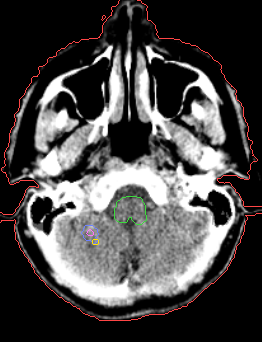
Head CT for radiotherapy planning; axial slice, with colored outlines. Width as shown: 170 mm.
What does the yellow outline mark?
The planning target volume (PTV).
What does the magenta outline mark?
The gross tumor volume (GTV) of a metastasis in the right cerebellar hemisphere.
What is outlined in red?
The external contour of the head.
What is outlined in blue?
The combined planning target volume of several targets.
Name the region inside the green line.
The brainstem.